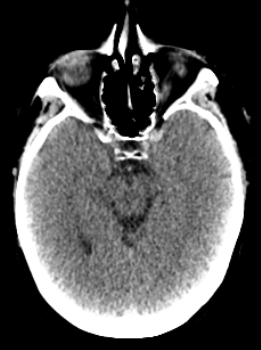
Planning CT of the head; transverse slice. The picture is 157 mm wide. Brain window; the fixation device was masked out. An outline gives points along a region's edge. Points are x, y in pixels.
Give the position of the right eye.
outline 75,57 88,59 93,67 93,78 86,87 69,87 61,77 66,60
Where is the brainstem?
outline 137,172 148,176 153,191 145,199 140,214 118,212 114,201 105,197 101,188 118,174 128,176
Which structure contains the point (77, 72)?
The right eye.